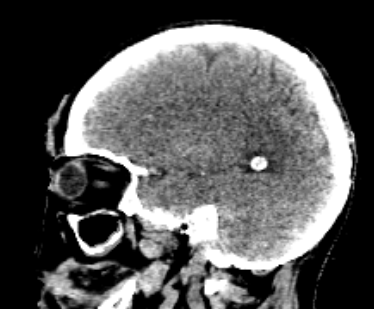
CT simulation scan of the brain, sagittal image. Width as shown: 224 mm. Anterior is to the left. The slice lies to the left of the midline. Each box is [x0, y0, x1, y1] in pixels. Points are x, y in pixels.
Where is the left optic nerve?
box [91, 180, 107, 190]
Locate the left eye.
box [53, 165, 89, 200]
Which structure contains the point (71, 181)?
The left eye.